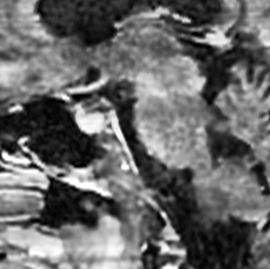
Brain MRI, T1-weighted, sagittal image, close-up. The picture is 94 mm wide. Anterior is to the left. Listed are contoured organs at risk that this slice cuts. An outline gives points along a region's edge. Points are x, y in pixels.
Position of the brainstem: outline (179, 56) (194, 59) (207, 81) (201, 89) (209, 104) (203, 127) (221, 228) (199, 230) (177, 198) (170, 170) (142, 156) (134, 138) (130, 106) (136, 95) (125, 73) (139, 59).